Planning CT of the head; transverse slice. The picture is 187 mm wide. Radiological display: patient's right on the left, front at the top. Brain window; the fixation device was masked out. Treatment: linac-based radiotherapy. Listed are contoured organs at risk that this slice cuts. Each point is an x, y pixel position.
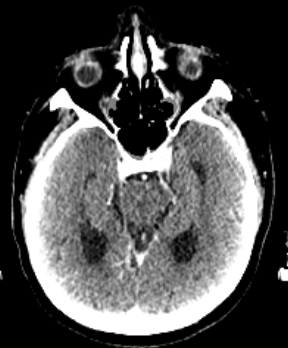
Findings: Right eye: (87, 73). Position of the brainstem: (142, 204). Position of the left eye: (189, 67).